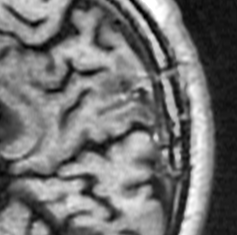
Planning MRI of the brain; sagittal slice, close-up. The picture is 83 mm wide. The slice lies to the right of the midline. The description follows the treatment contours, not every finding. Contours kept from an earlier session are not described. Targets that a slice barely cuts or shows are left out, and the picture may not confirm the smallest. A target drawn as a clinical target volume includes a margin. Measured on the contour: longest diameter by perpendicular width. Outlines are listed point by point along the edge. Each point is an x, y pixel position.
{"target": "metastasis in the right parieto-occipital region, 17 x 14 mm, outline 127,76 146,76 149,88 154,94 153,108 142,114 125,114 119,105 112,105 106,101 113,95 113,89 119,82"}